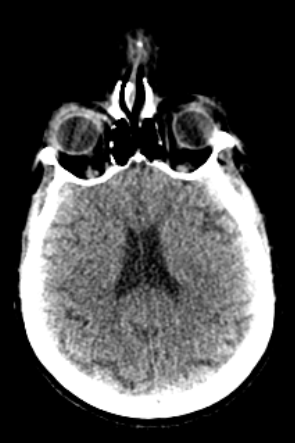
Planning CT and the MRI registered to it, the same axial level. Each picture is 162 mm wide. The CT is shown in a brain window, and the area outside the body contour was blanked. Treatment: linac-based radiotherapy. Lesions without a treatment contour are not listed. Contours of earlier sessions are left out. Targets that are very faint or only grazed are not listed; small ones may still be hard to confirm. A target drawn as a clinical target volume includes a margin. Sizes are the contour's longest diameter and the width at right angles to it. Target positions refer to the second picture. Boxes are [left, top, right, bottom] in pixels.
The right eye is at box [54, 104, 107, 157].
Position of the left eye: box [164, 97, 219, 153].
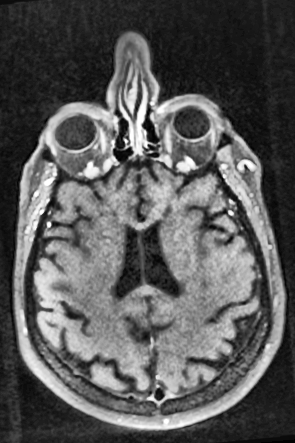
- A metastasis in the left paracentral lobule, 3 mm: box [155, 375, 160, 379].